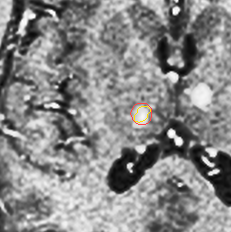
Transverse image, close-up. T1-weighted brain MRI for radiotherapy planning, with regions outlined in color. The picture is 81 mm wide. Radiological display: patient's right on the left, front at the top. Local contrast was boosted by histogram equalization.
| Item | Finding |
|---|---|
| Red | the prescription isodose surface of an earlier Gamma Knife session (18 Gy, 90% line) |
| Yellow | the contour of a metastasis in the right deep gray matter region, treated in an earlier session |